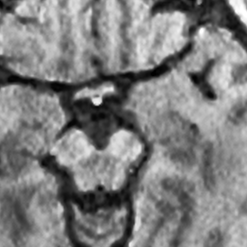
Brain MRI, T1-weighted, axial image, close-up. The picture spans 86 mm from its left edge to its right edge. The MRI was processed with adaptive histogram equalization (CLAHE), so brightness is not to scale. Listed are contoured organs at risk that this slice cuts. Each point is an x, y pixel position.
Position of the brainstem: (92, 169). The optic chiasm is at (86, 92).